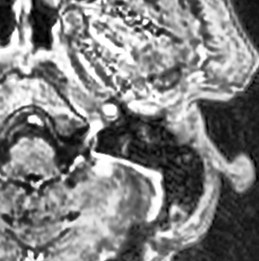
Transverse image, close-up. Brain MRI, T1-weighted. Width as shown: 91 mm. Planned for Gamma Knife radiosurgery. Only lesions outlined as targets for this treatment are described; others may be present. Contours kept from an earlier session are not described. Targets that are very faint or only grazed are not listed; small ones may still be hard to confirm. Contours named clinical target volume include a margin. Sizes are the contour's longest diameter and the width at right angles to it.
Findings: A metastasis of 10 x 9 mm lies in the left cerebellar hemisphere.
Impression: Metastasis in the left cerebellar hemisphere.